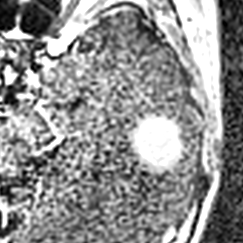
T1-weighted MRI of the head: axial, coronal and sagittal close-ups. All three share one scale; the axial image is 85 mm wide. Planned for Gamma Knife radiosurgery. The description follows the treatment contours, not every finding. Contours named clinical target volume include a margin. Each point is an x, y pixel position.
Axial: 20 mm across and 22 mm from front to back, (157, 141).
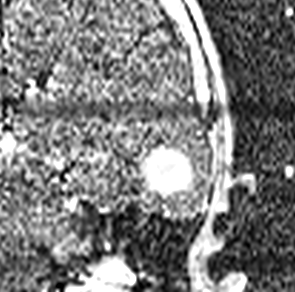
Coronal: 21 mm wide and 17 mm high, (164, 171).
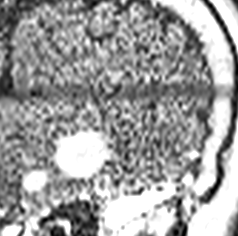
Sagittal: 23 mm from front to back and 17 mm high.
Findings: Target: a metastasis on the left, 21 x 23 x 17 mm (transverse, anteroposterior, craniocaudal), 4.0 mL.